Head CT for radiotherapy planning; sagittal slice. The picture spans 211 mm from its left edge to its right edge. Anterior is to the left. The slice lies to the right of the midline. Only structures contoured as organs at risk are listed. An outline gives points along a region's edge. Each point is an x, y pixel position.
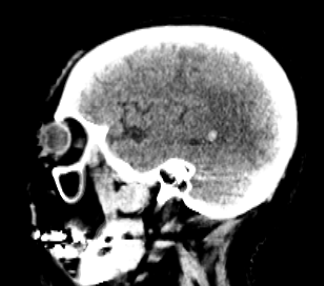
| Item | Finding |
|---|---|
| Right eye | outline 50,124 64,124 73,134 73,147 64,157 49,157 41,149 41,133 |